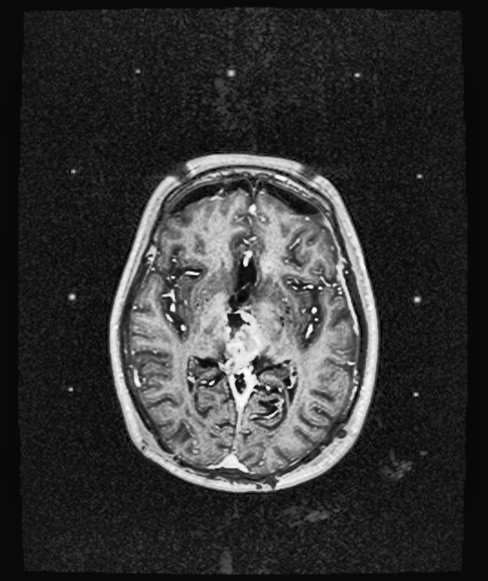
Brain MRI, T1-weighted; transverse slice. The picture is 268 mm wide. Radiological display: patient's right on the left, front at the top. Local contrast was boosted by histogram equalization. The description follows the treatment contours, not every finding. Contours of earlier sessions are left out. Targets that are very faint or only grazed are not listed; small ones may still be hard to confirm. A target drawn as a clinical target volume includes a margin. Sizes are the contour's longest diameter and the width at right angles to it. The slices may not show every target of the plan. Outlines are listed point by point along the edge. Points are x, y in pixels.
A tumor, 35 x 26 mm: outline 234,309 246,310 256,318 257,339 261,341 255,364 247,370 231,370 220,356 226,345 225,312.
Findings: One target was outlined. Target: a tumor, 26 x 38 x 35 mm (transverse, anteroposterior, craniocaudal), 10.8 mL.